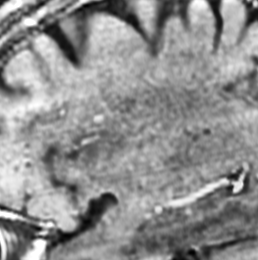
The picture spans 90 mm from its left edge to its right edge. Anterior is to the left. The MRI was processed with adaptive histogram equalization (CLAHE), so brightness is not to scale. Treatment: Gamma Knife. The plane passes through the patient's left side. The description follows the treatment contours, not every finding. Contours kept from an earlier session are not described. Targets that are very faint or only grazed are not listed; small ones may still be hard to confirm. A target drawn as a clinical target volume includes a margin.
{"study": "Sagittal image, close-up. Brain MRI, T1-weighted", "target": "metastasis in the left frontal lobe, 3 mm"}